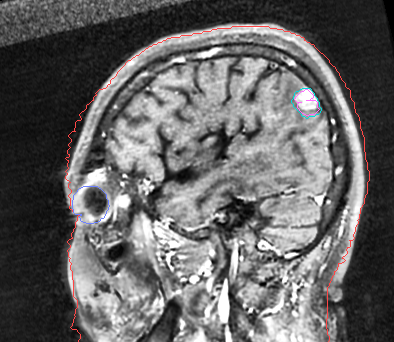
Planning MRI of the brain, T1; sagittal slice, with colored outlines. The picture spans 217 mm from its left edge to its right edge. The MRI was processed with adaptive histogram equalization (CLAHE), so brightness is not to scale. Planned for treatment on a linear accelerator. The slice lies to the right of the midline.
{"magenta": "the gross tumor volume (GTV) of a metastasis in the right parietal lobe", "cyan": "the combined planning target volume of several targets", "red": "the external contour of the head", "blue": "the right eye"}